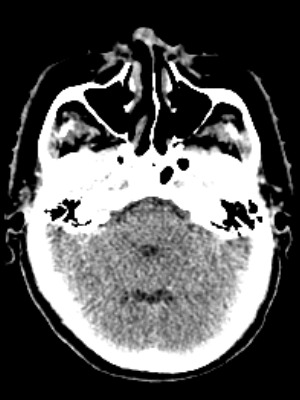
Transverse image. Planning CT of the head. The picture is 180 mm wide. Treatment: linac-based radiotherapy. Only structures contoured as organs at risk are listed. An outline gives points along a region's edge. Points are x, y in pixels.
{"brainstem": "outline 147,198 166,200 178,207 183,217 183,235 169,241 139,243 122,230 122,218 129,208"}